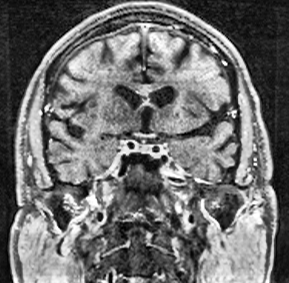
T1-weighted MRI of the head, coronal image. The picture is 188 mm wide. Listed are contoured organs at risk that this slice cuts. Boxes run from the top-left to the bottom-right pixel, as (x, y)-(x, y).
- Optic chiasm: box (133, 135)-(156, 140).